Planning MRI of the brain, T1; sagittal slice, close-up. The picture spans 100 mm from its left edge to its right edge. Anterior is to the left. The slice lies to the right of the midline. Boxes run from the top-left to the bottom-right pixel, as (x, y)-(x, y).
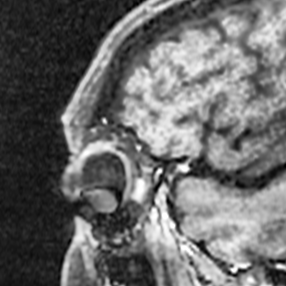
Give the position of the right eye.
box (72, 136)-(142, 204)